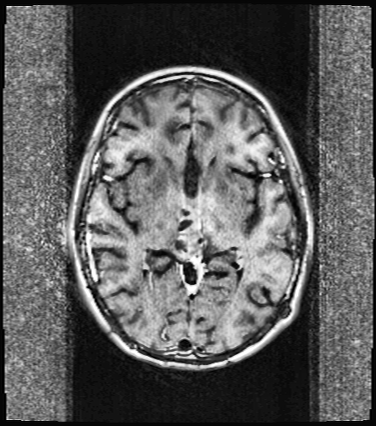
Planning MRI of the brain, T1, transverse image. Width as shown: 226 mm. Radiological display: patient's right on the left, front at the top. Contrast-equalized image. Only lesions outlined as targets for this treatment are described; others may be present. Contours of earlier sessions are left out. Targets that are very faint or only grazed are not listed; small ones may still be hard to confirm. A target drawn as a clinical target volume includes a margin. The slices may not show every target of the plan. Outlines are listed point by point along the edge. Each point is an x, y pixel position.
A tumor, 33 x 20 mm: outline 181,204 196,209 203,233 203,250 185,261 175,257 169,249.
One target was outlined. The tumor measures 21 mm from side to side, 37 mm from front to back and 26 mm in height, with a volume of 6.4 mL. It abuts the brainstem.